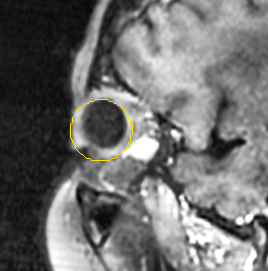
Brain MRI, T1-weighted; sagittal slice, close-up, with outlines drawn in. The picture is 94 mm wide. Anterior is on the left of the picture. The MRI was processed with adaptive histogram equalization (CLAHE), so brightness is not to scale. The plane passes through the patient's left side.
{"yellow": "the left eye"}